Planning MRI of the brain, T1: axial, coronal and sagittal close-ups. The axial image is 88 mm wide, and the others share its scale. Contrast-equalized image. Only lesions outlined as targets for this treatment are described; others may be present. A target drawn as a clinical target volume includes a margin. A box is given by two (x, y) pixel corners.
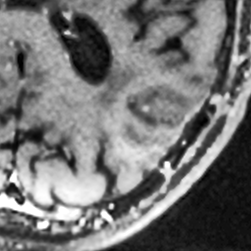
Axial: 2 mm across and 2 mm from front to back, box (143, 107)-(150, 114).
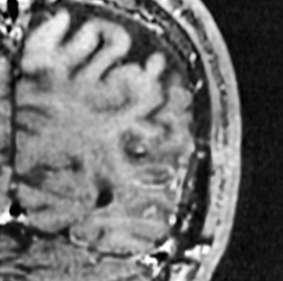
Coronal: 2 mm wide and 1 mm high, box (138, 148)-(144, 151).
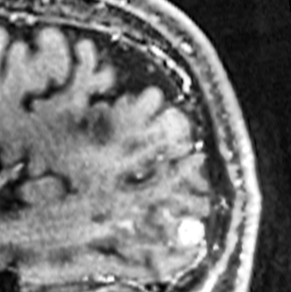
Sagittal: 2 mm from front to back and 2 mm high, box (138, 173)-(144, 179).
{"target": "metastasis in the left parieto-occipital region, 3 x 3 x 2 mm, 0.004 mL"}